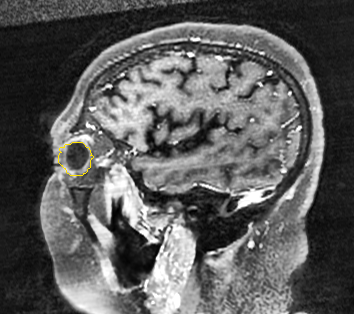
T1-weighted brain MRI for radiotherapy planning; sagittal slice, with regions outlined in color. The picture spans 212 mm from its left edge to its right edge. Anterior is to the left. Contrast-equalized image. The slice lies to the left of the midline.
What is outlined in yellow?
The left eye.